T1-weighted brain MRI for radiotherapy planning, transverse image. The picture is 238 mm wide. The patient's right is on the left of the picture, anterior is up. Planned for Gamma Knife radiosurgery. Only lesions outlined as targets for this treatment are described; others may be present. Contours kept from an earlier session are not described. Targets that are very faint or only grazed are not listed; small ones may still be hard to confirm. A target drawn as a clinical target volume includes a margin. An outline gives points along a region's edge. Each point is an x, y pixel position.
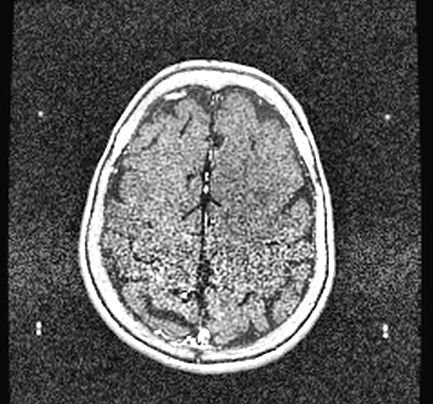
{"target": "metastasis on the right, 6 mm, outline 156,274 161,274 161,283 156,283"}